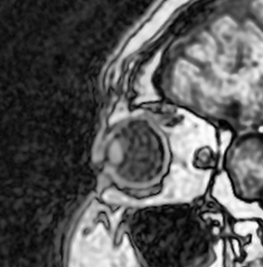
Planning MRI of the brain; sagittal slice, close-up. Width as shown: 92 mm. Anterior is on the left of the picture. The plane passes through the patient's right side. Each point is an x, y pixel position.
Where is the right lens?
(114, 159)
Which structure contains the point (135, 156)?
The right eye.
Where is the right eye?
(135, 156)